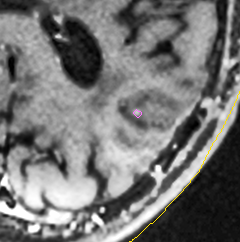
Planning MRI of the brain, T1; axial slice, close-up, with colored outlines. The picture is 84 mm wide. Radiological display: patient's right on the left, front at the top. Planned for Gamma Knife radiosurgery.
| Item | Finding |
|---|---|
| Magenta | the gross tumor volume (GTV) of a metastasis in the left parieto-occipital region |
| Yellow | the external contour of the head |